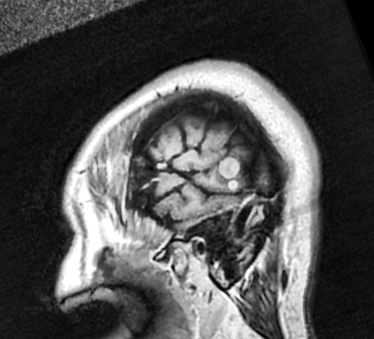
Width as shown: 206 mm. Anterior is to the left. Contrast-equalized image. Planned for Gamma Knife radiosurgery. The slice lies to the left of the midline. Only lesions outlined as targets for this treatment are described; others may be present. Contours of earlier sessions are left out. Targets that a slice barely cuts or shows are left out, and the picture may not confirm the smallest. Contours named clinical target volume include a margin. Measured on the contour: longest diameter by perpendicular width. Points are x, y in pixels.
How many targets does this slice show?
Two.
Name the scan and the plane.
Head MRI for radiotherapy planning, sagittal image.
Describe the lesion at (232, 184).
A metastasis in the left posterior temporal lobe measures 6 mm.
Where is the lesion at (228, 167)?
A metastasis in the left posterior temporal lobe measures 12 mm.